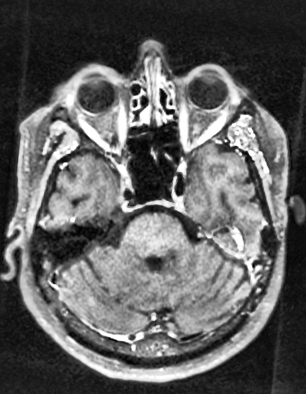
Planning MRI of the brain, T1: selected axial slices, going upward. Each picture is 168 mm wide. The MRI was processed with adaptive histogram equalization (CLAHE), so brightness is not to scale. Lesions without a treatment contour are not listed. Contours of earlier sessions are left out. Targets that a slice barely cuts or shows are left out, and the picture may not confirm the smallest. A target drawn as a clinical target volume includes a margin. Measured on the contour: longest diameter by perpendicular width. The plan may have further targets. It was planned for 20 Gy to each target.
There is a metastasis in the right cerebellar hemisphere, 8 x 7 mm.
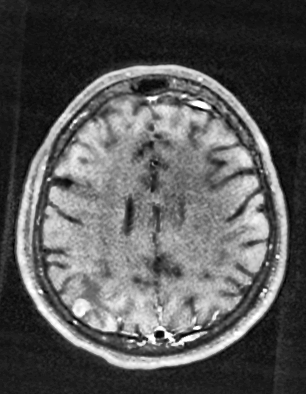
A metastasis of 13 x 10 mm lies in the right parietal lobe.
Two targets were outlined, 1.0 mL in all. The largest is the metastasis in the right parietal lobe, 0.83 mL.